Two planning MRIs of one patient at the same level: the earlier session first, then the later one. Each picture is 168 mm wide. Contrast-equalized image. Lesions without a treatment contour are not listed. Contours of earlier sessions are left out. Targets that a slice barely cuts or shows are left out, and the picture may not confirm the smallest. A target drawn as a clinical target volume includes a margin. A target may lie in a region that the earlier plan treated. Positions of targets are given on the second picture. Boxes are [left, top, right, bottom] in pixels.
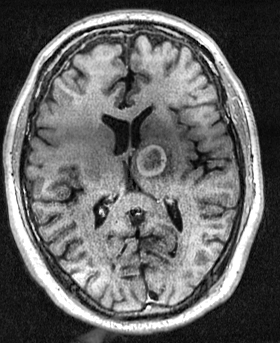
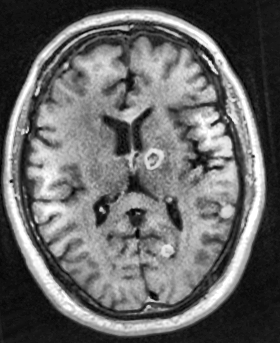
Findings: On the later scan a metastasis in the left occipital lobe was outlined as a new target, 9 x 8 mm, position box [160, 244, 174, 257]; the earlier plan had no target here. On the later scan a metastasis in the left posterior temporal lobe was outlined as a new target, 9 x 8 mm, position box [221, 203, 234, 218]; the earlier plan had no target here.